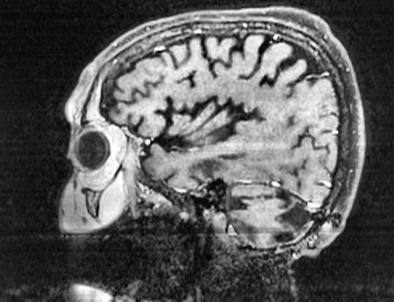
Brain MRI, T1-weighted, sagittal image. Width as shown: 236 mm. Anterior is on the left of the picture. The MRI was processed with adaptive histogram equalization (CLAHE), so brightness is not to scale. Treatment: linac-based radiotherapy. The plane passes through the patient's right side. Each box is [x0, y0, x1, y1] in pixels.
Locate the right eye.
box [75, 131, 110, 166]